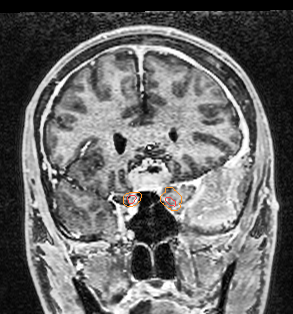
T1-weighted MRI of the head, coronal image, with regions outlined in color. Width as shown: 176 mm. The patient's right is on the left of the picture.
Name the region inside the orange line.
The planning risk volume of the optic apparatus, which adds a margin to it.
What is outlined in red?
The optic chiasm.